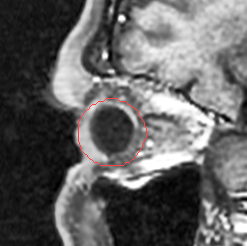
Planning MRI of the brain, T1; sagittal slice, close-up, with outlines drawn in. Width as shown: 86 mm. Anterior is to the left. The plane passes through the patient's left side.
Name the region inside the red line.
The left eye.